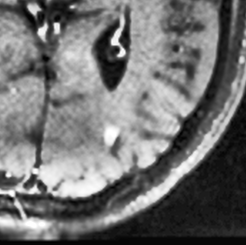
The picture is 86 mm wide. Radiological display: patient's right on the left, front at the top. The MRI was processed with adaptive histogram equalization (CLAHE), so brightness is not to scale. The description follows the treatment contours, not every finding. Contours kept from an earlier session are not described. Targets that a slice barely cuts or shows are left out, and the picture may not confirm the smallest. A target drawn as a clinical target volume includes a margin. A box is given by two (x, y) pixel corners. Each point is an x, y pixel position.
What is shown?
Transverse image, close-up. T1-weighted MRI of the head.
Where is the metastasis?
A metastasis in the left parieto-occipital region measures 8 x 6 mm; position: box (104, 125)-(120, 146).